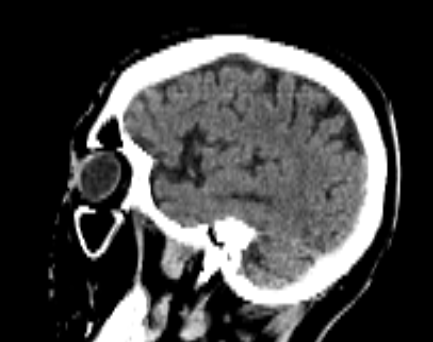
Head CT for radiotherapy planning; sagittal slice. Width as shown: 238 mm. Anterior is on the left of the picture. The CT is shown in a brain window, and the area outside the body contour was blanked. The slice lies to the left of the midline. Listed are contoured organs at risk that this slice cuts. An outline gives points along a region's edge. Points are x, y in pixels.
Position of the left eye: outline (96, 151) (109, 151) (114, 155) (119, 163) (119, 179) (110, 195) (98, 203) (91, 203) (78, 190) (76, 170) (85, 155) (93, 155).